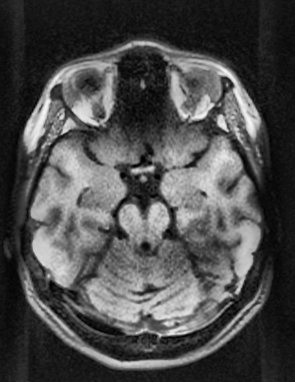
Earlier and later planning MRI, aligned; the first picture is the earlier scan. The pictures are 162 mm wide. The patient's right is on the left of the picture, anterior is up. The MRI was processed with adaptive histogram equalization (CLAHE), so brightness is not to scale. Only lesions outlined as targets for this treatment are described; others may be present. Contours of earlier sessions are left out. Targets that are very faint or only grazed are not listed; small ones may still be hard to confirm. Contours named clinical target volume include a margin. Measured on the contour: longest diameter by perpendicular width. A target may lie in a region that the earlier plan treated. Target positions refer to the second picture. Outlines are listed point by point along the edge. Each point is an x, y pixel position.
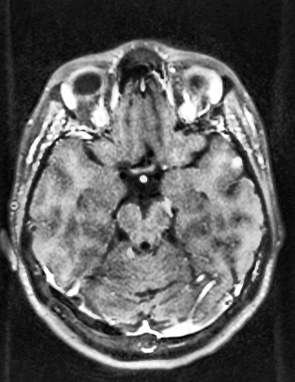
Findings: The site in the right cerebellar hemisphere was outlined in both sessions: 0.26 mL earlier, 0.16 mL on the later scan, where it measures 9 x 5 mm, position outline (125, 245) (130, 245) (136, 252) (137, 255) (135, 259) (130, 259) (127, 257) (125, 253). On the later scan a metastasis in the left temporal lobe was outlined as a new target, 7 x 6 mm, position outline (237, 157) (241, 157) (244, 163) (234, 169) (232, 159); the earlier plan had no target here.